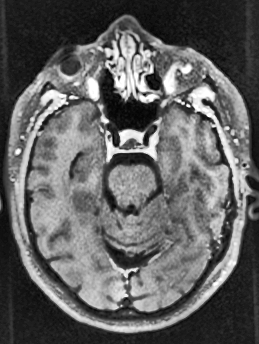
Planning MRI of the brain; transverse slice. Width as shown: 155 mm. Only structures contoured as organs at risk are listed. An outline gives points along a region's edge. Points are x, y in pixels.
- The right eye is at outline 68,46 78,46 87,57 84,72 77,76 60,73 57,66 57,55.
- The brainstem is at outline 139,163 155,171 157,185 146,206 138,209 131,205 126,212 119,209 108,189 109,173 116,165.